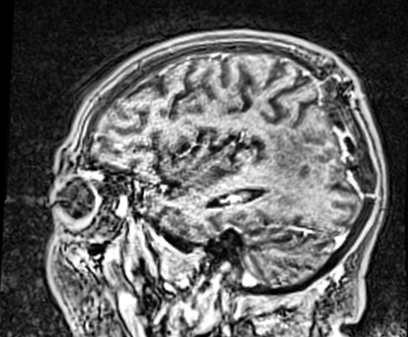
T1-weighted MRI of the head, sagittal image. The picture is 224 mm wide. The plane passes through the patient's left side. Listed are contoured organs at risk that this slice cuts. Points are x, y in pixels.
Position of the left eye: (77, 198). Left lens: (64, 192).